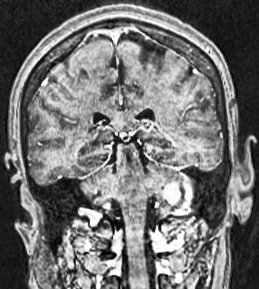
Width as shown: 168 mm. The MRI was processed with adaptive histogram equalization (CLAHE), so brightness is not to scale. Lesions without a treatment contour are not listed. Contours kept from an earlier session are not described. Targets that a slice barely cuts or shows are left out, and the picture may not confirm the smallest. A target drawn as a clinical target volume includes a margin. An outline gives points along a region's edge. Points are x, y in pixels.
T1-weighted MRI of the head, coronal image. A metastasis in the left cerebellar hemisphere, 15 x 12 mm: outline 169,183 177,183 181,193 180,201 175,205 167,203 163,198 164,187.